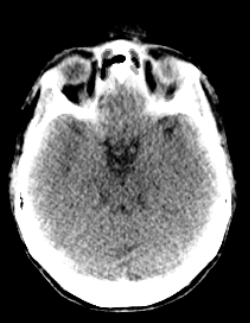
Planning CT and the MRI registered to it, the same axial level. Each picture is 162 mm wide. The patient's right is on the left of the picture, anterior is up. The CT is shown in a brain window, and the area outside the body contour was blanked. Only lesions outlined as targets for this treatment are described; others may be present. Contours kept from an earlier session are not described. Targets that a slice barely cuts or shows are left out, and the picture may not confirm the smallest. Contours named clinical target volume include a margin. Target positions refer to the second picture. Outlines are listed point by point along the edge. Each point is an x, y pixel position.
The brainstem is at outline (131, 168) (139, 170) (144, 177) (145, 190) (139, 196) (138, 205) (135, 208) (127, 209) (122, 203) (116, 210) (110, 207) (109, 200) (102, 195) (102, 181) (109, 170) (115, 171) (122, 180).
Position of the optic chiasm: outline (127, 140) (131, 140) (134, 146) (131, 147) (120, 145) (111, 149) (107, 148) (112, 143) (120, 143).
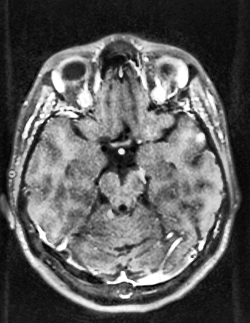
A metastasis in the right cerebellar hemisphere, 9 x 5 mm: outline (105, 208) (111, 208) (116, 216) (113, 220) (108, 218) (105, 213). There is a metastasis in the left temporal lobe, 7 x 6 mm, at outline (200, 133) (205, 134) (205, 139) (198, 142) (197, 135).